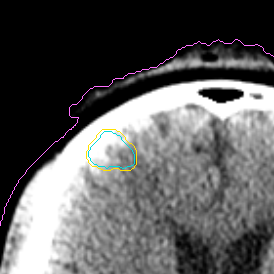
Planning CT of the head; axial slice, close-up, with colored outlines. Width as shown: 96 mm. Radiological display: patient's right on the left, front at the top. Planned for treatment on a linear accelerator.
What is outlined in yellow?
The planning target volume (PTV).
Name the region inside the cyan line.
The gross tumor volume (GTV) of a metastasis in the right frontal lobe.
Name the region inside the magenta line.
The external contour of the head.